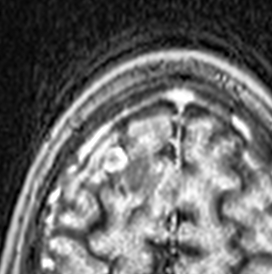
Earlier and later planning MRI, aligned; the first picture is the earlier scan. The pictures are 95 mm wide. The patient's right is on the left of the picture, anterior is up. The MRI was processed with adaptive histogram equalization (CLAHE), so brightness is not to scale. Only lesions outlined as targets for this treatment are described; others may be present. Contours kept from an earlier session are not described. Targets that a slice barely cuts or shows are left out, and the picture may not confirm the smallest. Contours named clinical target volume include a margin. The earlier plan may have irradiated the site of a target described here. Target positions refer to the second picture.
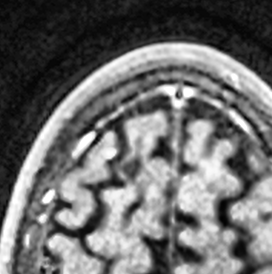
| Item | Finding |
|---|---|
| Target 1 | outlined again, in the right frontal lobe, 6 mm; 0.86 mL earlier, 0.06 mL now |